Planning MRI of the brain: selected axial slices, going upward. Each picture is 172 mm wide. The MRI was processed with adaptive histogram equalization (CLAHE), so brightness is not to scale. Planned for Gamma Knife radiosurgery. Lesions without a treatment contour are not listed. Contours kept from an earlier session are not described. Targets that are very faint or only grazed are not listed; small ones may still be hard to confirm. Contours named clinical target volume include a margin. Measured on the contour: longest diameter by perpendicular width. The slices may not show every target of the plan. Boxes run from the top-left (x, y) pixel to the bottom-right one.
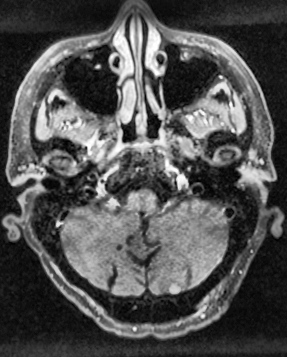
A metastasis in the left cerebellar hemisphere, 7 x 6 mm: box (170, 286) to (181, 295).
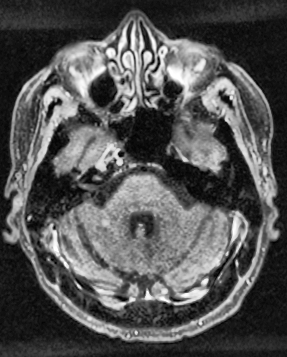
In the left posterior fossa, a metastasis of 5 mm.
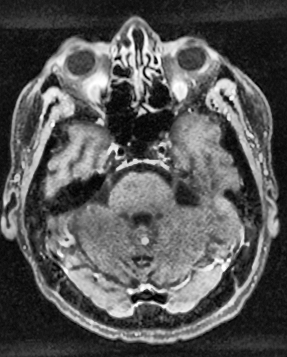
A metastasis in the cerebellum, 5 mm: box (142, 238) to (149, 245).
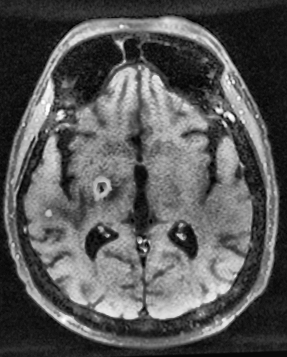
There is a metastasis in the right temporal lobe, 4 mm, at box (46, 212) to (52, 218). A metastasis in the right deep gray matter region, 13 x 10 mm: box (92, 181) to (108, 201).
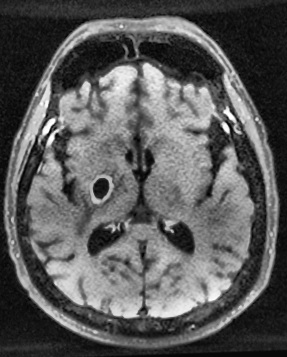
A metastasis in the right deep gray matter region measures 19 x 14 mm; position: box (89, 176) to (112, 206).
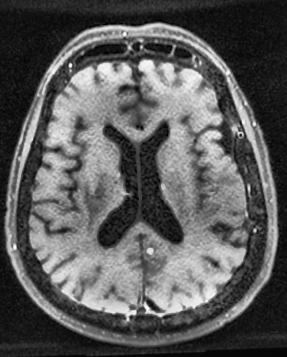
A metastasis in the left parietal lobe measures 5 mm; position: box (147, 249) to (154, 256).
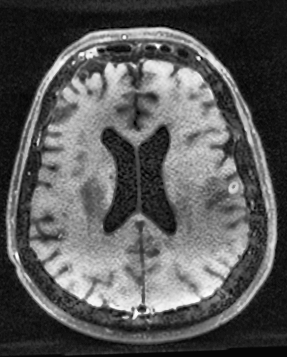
A metastasis of 8 x 6 mm lies in the left frontoparietal region.
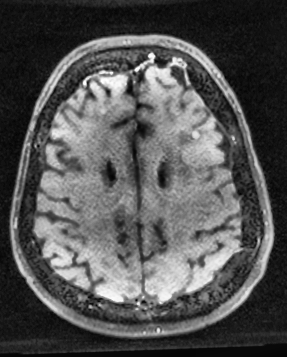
A metastasis of 4 mm lies in the right frontal lobe. A metastasis of 3 mm lies in the left frontal lobe.
The largest target shown is the metastasis in the right deep gray matter region, 1.8 mL.